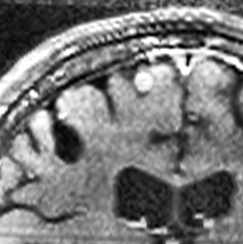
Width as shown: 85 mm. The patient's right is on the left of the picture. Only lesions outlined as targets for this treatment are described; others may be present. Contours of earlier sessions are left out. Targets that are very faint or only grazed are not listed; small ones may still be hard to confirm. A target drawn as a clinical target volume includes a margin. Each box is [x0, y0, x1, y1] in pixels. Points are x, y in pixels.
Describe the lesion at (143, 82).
A metastasis in the right superior frontal lobe measures 8 x 6 mm.
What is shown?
Coronal image, close-up. Brain MRI, T1-weighted.